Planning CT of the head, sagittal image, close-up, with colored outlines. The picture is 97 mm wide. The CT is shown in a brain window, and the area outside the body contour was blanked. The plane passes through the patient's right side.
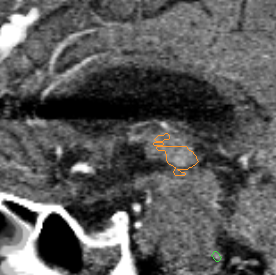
- Orange: the gross tumor volume (GTV) of a tumor in or next to the ventricles.
- Green: the gross tumor volume (GTV) of a tumor in the right posterior fossa.